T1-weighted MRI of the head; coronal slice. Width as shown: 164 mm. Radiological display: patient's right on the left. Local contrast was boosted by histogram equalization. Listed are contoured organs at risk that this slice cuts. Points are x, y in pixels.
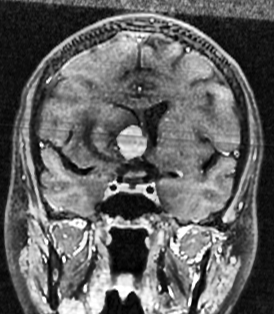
Optic chiasm: (144, 172).